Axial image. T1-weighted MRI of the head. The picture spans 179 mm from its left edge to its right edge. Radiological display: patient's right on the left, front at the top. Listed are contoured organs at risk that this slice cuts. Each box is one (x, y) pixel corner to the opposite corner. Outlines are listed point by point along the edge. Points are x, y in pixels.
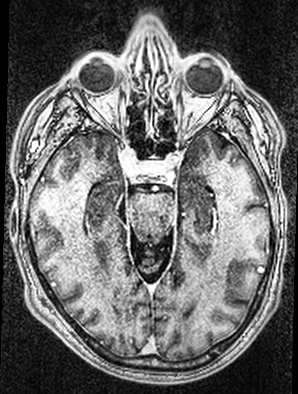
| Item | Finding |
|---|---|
| Left optic nerve | outline 201,104 205,105 205,113 202,115 197,127 195,127 194,130 190,130 189,128 191,126 191,120 194,117 194,114 197,111 199,105 |
| Right eye | box (80, 56) to (124, 102) |
| Brainstem | box (121, 195) to (180, 245) |
| Left eye | box (185, 62) to (228, 105) |
| Right lens | box (96, 62) to (110, 71) |
| Left lens | box (197, 68) to (214, 76) |
| Right optic nerve | box (107, 99) to (120, 127) |